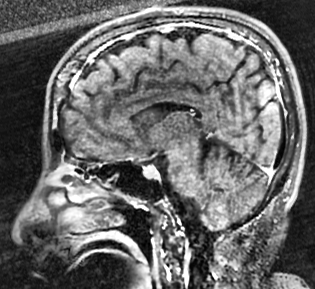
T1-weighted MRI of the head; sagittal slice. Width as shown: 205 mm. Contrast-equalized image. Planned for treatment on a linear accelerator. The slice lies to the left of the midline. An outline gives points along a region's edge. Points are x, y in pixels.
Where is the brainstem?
outline 186,144 199,145 201,163 195,176 205,198 202,209 193,201 183,203 175,198 168,181 168,164 163,150
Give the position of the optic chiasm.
outline 151,158 155,158 150,163 148,163 142,166 142,163 143,162 146,162 148,159 150,159
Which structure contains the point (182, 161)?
The brainstem.